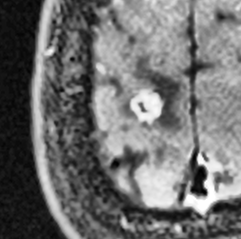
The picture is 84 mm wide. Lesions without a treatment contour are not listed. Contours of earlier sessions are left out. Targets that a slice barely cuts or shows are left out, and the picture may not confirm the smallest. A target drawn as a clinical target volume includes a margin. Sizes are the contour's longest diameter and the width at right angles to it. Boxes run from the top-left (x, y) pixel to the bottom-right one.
Brain MRI, T1-weighted, axial image, close-up. A metastasis in the right frontal lobe measures 11 mm; position: box (131, 90) to (161, 121).